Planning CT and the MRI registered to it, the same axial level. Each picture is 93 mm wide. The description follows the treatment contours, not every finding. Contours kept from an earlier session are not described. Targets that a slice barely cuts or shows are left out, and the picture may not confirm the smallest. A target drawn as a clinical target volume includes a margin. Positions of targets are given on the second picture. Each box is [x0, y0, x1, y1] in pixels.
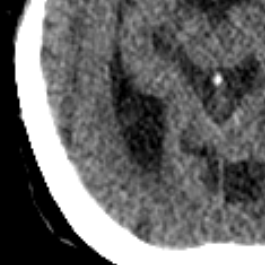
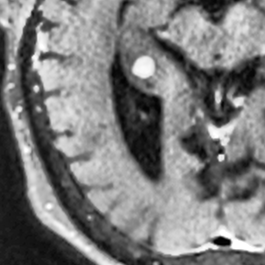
{"target": "metastasis in the right hippocampus, 8 x 7 mm, box [133, 56, 153, 76]"}